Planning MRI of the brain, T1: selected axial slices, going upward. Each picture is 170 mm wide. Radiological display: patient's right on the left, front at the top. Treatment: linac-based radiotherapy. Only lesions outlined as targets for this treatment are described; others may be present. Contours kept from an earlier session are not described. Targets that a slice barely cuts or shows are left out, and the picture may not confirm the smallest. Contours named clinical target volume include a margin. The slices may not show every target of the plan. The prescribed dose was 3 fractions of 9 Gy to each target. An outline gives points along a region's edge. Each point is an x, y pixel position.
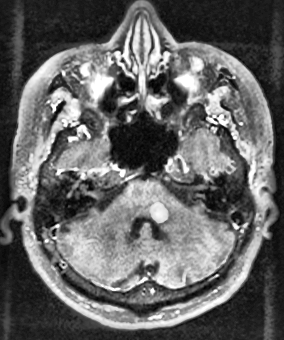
In the left posterior fossa, a metastasis of 14 x 11 mm.
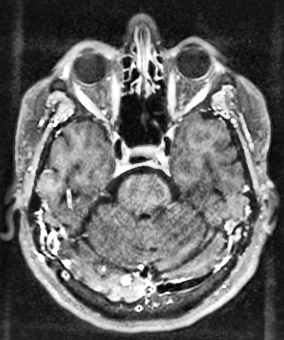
There is a metastasis in the right occipital lobe, 8 x 6 mm, at outline 127,272 131,274 130,285 125,285 122,281.
- Two targets were outlined, 0.83 mL in all.
- The largest is the metastasis in the left posterior fossa, 0.72 mL.